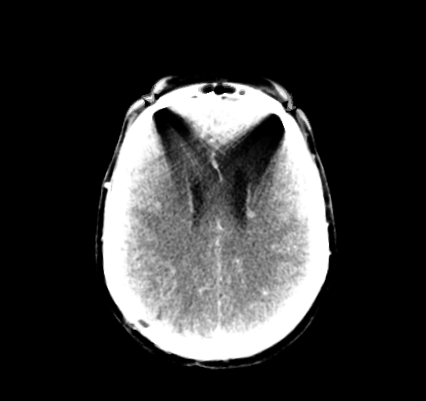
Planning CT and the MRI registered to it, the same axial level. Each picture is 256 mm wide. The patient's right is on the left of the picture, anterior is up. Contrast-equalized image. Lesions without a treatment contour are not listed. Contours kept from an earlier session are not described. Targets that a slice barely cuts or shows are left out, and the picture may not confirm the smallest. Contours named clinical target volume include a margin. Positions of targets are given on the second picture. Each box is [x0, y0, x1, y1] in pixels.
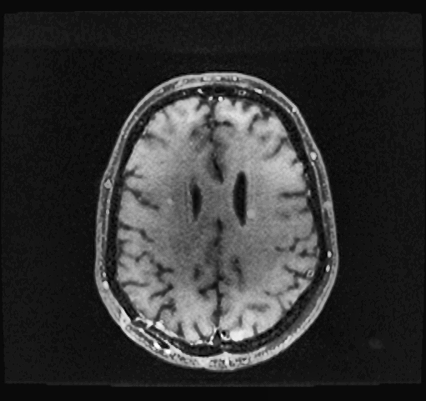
- A metastasis in the right frontal lobe measures 3 mm; position: box [168, 199, 172, 203].
- There is a metastasis on the left, 6 mm, at box [248, 209, 255, 218].